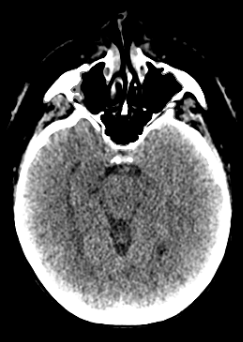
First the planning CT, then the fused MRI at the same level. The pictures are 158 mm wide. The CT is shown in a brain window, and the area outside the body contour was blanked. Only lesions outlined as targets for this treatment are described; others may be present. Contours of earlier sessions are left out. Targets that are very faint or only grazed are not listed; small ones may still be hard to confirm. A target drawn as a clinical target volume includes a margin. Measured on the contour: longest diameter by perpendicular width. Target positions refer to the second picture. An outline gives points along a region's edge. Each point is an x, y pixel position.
Brainstem: outline (112, 176) (135, 177) (143, 187) (144, 197) (128, 219) (113, 219) (107, 205) (98, 198) (99, 190).
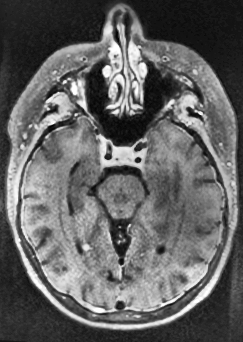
- A metastasis in the right temporal lobe measures 5 mm; position: outline (83, 245) (88, 245) (90, 247) (89, 250) (84, 251) (82, 248).